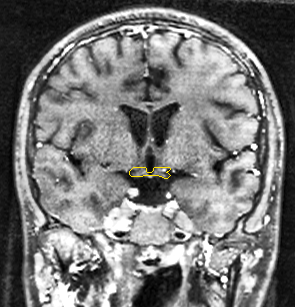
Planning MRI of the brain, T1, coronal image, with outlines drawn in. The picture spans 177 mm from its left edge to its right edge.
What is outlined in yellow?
The optic chiasm.